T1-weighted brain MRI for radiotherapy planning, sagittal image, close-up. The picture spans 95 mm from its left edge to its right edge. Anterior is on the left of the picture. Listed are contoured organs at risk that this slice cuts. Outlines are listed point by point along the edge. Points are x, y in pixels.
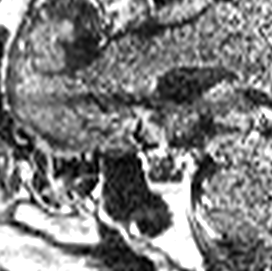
Findings: The optic chiasm is at outline 166,148 181,148 182,150 181,153 173,153 170,157 160,157 159,154.